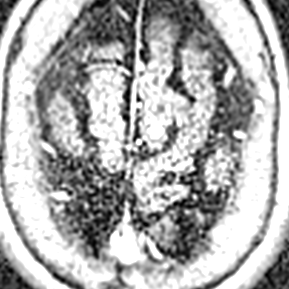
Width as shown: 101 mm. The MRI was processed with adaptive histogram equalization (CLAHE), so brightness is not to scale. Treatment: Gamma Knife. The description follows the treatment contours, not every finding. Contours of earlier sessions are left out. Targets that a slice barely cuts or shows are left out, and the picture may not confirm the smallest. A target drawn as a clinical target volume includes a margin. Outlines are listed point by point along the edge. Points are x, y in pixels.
- Brain MRI, T1-weighted, transverse image, close-up.
- A metastasis measures 7 mm; position: outline 157,122 162,123 165,132 161,139 151,139 147,133 148,128.